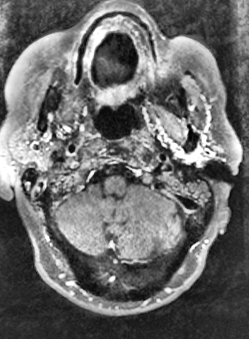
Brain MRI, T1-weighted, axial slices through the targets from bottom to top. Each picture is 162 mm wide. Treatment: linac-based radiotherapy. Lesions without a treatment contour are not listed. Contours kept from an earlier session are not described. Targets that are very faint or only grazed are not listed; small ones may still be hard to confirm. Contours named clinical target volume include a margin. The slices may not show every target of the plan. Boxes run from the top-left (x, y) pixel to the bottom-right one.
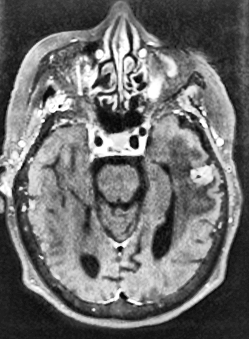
There is a metastasis in the left temporal lobe, 18 x 15 mm, at box (188, 164) to (214, 185).
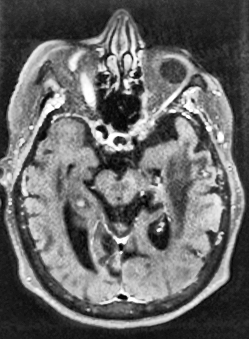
A metastasis in the right hippocampus measures 9 mm; position: box (74, 196) to (85, 208).
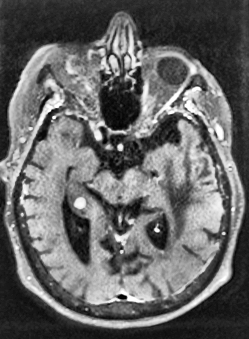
A metastasis in the right hippocampus measures 9 x 7 mm; position: box (74, 197) to (85, 208).
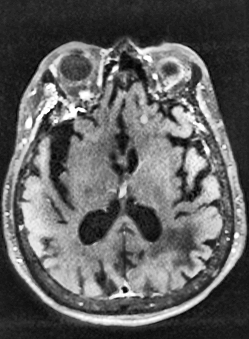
There is a metastasis in the left frontal lobe, 6 mm.
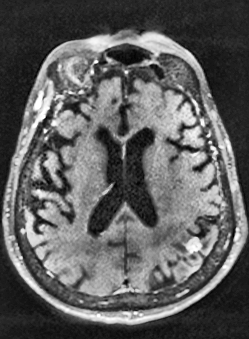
A metastasis in the left parietal lobe, 15 x 11 mm: box (180, 237) to (202, 256).
{"largest shown": "metastasis in the left temporal lobe, 1.2 mL"}